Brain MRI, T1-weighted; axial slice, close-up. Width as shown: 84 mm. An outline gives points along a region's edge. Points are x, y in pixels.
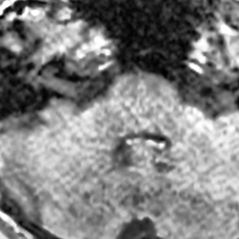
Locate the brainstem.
outline 128,67 177,72 192,96 179,131 107,128 102,85